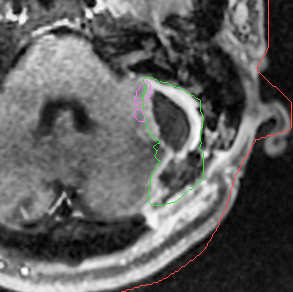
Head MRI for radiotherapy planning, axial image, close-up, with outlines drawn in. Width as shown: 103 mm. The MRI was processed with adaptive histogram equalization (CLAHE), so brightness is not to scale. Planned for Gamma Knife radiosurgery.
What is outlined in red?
The external contour of the head.
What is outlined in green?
The target contour of a resection cavity in the left cerebellar hemisphere.
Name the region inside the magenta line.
The contour of a metastasis in the left cerebellar hemisphere, treated in an earlier session.